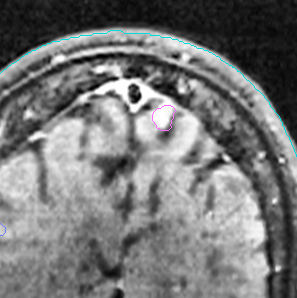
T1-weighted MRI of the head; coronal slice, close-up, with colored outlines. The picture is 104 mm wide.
{"magenta": "the gross tumor volume (GTV) of a metastasis in the left parietal lobe", "blue": "the prescription isodose surface of an earlier Gamma Knife session (18 Gy, 50% line)", "cyan": "the external contour of the head"}